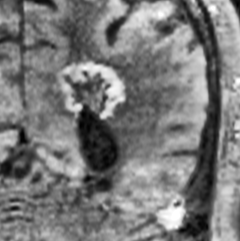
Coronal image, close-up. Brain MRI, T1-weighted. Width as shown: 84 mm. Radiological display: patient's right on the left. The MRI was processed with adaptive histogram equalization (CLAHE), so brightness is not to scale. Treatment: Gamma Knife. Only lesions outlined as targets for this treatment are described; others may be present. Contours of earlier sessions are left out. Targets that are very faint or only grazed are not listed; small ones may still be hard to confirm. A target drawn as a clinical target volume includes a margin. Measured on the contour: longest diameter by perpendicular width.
- In the left periventricular region, a metastasis of 26 x 20 mm.